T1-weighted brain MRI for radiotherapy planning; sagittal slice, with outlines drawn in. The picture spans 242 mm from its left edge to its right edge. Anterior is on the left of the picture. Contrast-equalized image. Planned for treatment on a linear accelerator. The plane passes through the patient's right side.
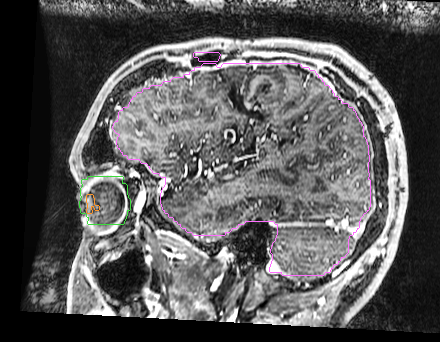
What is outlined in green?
The right eye.
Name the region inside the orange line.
The right lens.
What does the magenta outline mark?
The brain.